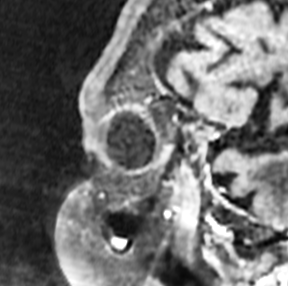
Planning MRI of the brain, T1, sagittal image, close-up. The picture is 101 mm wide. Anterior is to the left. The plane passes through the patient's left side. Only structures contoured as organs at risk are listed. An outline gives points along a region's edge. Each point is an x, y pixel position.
Findings: Position of the left eye: outline 111,100 131,100 150,128 148,146 129,164 95,158 87,143 92,113.